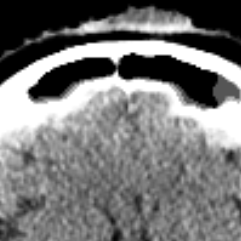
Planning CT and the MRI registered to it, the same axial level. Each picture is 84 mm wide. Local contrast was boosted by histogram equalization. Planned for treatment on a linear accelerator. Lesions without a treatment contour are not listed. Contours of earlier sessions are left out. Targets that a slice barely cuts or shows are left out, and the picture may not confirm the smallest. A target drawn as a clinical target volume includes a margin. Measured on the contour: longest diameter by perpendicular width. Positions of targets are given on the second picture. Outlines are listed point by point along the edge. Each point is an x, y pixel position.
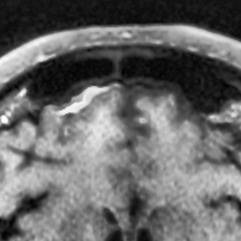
- A metastasis in the right frontal lobe measures 22 x 7 mm; position: outline 84,87 108,87 109,90 93,97 79,111 51,111 48,108 48,104 63,106 75,94 83,91.